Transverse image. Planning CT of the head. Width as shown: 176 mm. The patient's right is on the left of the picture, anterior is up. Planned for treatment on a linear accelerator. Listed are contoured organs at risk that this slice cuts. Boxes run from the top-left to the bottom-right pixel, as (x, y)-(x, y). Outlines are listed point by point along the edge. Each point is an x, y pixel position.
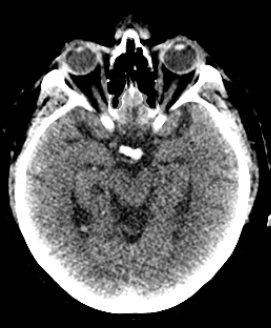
Findings: The left optic nerve appears in 2 pieces: box (142, 121)-(151, 135); outline (176, 80) (178, 83) (173, 97) (170, 99) (166, 108) (161, 112) (161, 115) (154, 119) (153, 116) (156, 113) (156, 110) (166, 96) (168, 91) (168, 86). Right optic nerve, in 2 parts: outline (92, 86) (97, 86) (98, 87) (98, 91) (100, 94) (100, 96) (104, 100) (106, 107) (108, 109) (108, 115) (104, 115) (104, 112) (100, 109) (98, 101) (92, 95) (91, 92) (91, 87); outline (117, 121) (120, 123) (121, 123) (121, 124) (123, 126) (124, 128) (124, 134) (122, 134) (120, 128) (116, 124). Brainstem: box (103, 165)-(159, 203). The optic chiasm is at box (121, 131)-(144, 143). The left lens is at box (173, 44)-(186, 51). Right lens: box (74, 46)-(85, 53). Left eye: box (161, 38)-(200, 74). Right eye: box (61, 42)-(99, 76).